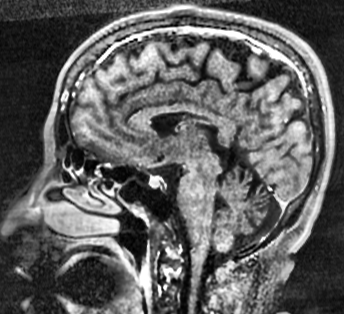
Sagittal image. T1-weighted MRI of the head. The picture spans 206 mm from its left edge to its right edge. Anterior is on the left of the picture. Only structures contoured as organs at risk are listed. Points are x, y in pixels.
{"brainstem": "(196, 188)"}